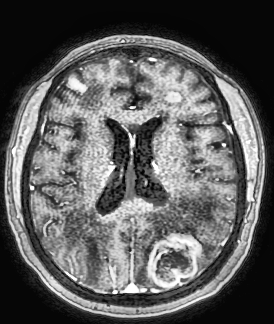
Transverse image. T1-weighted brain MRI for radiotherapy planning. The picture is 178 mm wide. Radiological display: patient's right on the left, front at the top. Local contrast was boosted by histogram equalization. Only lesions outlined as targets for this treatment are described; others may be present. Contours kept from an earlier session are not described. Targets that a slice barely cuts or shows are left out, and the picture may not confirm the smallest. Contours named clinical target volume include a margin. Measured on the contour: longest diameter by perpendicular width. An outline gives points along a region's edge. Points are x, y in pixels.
A metastasis in the right frontal lobe measures 13 x 8 mm; position: outline 74,78 79,80 85,86 86,90 84,92 77,92 73,89 70,89 68,85 69,79. There is a metastasis in the left parietal lobe, 38 x 31 mm, at outline 172,234 192,237 202,251 196,274 166,288 152,279 148,263 155,246. A metastasis in the left frontal lobe, 10 x 8 mm: outline 169,92 178,92 181,100 176,103 166,100.